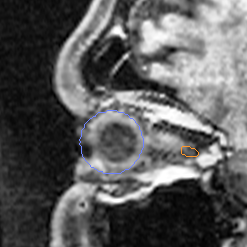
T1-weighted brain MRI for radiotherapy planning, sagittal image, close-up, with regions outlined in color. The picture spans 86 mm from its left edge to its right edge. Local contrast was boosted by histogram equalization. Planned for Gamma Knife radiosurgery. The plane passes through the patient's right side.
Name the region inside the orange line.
The right optic nerve.
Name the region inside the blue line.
The right eye.